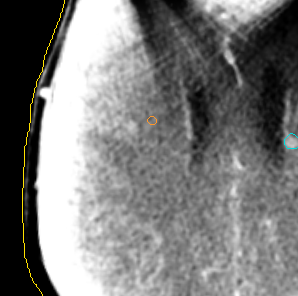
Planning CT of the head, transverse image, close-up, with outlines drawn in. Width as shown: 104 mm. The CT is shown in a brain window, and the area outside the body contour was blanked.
{"orange": "the gross tumor volume (GTV) of a metastasis in the right frontal lobe", "cyan": "the gross tumor volume (GTV) of a metastasis on the left", "yellow": "the external contour of the head"}